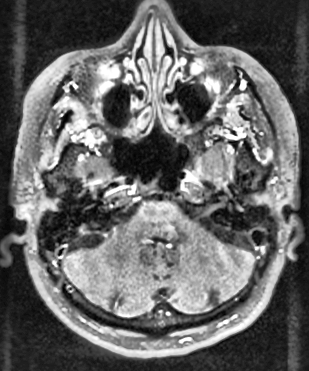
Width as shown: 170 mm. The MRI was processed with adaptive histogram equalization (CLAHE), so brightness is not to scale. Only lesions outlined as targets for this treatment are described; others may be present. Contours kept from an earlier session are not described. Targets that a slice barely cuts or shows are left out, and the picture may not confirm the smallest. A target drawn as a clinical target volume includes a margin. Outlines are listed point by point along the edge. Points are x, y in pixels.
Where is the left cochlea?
outline 221,195 225,195 228,197 229,198 229,202 228,203 223,203 221,201 219,201 219,197
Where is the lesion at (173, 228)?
In the left posterior fossa, a metastasis of 11 x 9 mm.
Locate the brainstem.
outline 157,199 175,199 181,203 191,226 182,233 174,221 170,221 167,224 169,236 166,239 150,237 142,241 135,236 129,219 143,201
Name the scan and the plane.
Planning MRI of the brain, T1, transverse image.